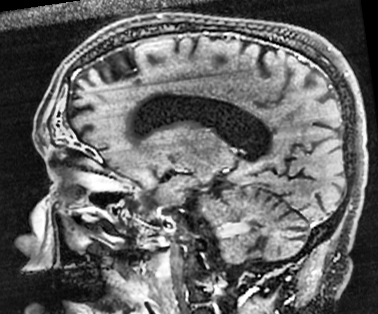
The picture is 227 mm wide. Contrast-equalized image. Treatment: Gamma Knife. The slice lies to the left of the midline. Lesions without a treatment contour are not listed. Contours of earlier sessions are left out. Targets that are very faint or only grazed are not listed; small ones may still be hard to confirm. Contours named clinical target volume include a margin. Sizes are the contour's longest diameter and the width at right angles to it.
- Planning MRI of the brain, T1; sagittal slice.
- There is a tumor in the left cerebellar hemisphere, 23 x 9 mm.